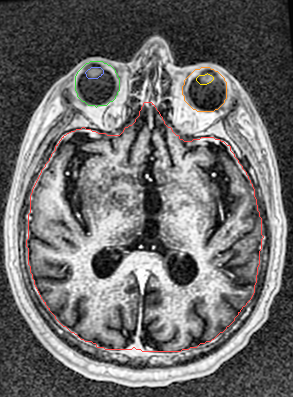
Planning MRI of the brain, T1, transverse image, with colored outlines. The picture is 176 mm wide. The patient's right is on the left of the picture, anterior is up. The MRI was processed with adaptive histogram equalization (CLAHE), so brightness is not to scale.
- Green: the right eye.
- Yellow: the left lens.
- Blue: the right lens.
- Red: the brain.
- Orange: the left eye.